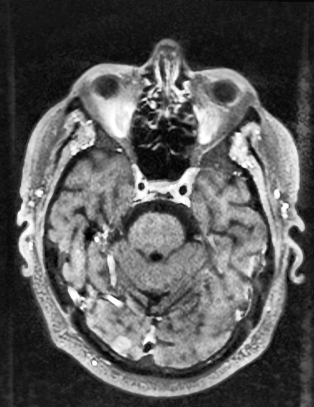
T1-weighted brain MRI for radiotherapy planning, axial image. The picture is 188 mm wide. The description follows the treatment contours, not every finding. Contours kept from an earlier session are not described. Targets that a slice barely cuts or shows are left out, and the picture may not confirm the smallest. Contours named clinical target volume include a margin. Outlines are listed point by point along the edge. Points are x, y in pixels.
A metastasis in the right occipital lobe measures 14 mm; position: outline 121,335 129,338 132,342 131,348 129,348 125,351 129,355 128,358 111,350 109,345 111,341 116,340.